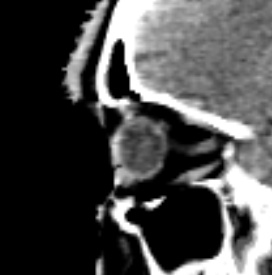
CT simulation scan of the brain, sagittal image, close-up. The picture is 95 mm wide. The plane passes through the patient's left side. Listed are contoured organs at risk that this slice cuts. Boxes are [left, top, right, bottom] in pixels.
- Position of the left eye: box [104, 119, 166, 185].
- Left optic nerve: box [187, 145, 206, 154].